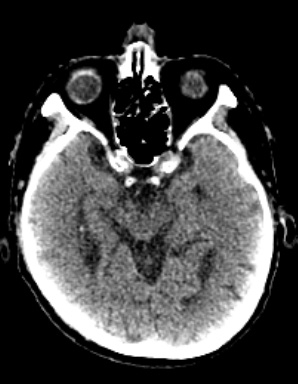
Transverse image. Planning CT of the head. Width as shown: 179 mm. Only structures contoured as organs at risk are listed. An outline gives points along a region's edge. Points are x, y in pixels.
Position of the brainstem: outline 123,200 139,201 144,211 150,201 166,200 174,217 158,229 154,238 134,238 128,227 111,216. Left eye: outline 187,69 200,71 207,81 206,91 198,98 186,98 179,92 179,78. The right eye is at outline 79,69 91,69 102,80 102,93 89,104 77,102 68,93 69,77.